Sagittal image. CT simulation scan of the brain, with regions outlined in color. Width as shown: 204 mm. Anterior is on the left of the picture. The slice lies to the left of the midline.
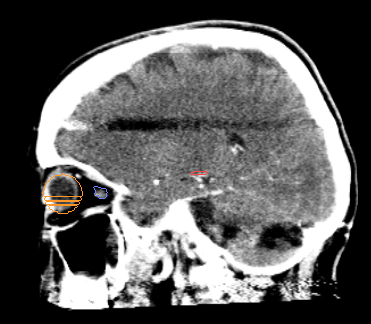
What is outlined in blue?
The left optic nerve.
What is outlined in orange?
The left eye.
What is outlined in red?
The brainstem.